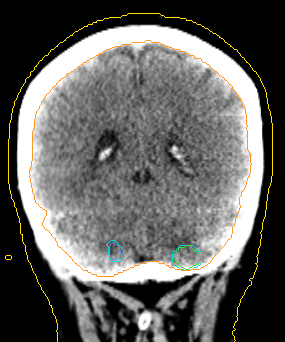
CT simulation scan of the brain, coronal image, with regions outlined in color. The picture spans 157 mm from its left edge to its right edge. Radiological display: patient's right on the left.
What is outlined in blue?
The gross tumor volume (GTV) of a metastasis in the right cerebellar hemisphere.
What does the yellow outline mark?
The external contour of the head.
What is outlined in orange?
The brain.
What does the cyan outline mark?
The planning target volume (PTV).
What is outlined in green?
The gross tumor volume (GTV) of a metastasis in the left cerebellar hemisphere.